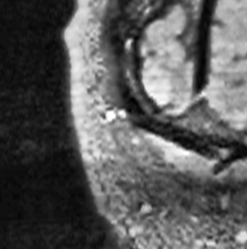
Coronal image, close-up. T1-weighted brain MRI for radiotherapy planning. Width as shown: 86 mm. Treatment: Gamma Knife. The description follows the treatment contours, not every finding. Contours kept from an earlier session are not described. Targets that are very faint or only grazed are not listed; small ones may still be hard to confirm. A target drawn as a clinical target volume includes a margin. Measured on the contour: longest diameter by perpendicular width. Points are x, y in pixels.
A metastasis in the right occipital lobe measures 14 x 10 mm; position: (157, 85).